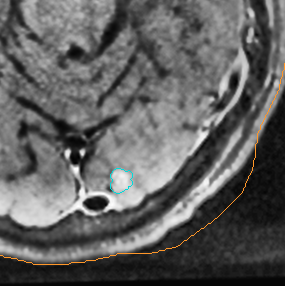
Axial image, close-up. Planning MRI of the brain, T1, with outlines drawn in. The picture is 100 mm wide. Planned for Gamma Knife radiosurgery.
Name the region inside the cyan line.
The gross tumor volume (GTV) of a metastasis on the left.
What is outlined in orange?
The external contour of the head.